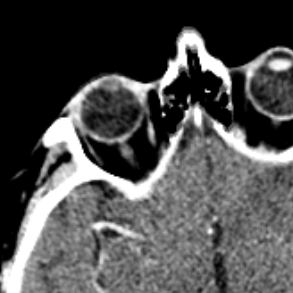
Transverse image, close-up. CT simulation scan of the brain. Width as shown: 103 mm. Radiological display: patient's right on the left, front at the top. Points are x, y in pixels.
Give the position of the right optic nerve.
(128, 150)
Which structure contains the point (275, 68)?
The left lens.
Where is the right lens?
(112, 87)
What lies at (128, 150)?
The right optic nerve.